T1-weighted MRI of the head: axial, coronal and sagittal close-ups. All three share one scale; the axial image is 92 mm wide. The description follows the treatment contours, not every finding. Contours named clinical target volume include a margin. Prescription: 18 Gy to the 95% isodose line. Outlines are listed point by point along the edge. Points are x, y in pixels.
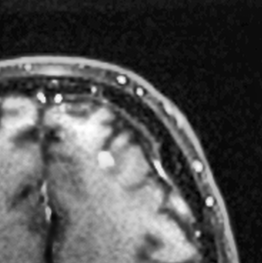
Axial: 6 mm across and 5 mm from front to back.
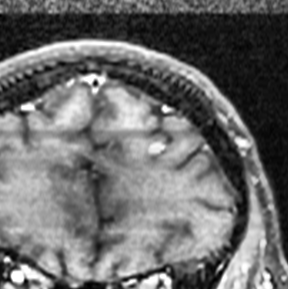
Coronal: 6 mm wide and 4 mm high, outline (154, 142) (161, 142) (164, 150) (158, 154) (150, 154) (148, 149).
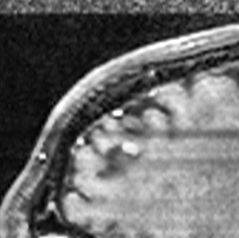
Sagittal: 5 mm from front to back and 5 mm high.
- Target: a metastasis in the left frontal lobe, 6 x 6 x 5 mm (transverse, anteroposterior, craniocaudal), 0.07 mL.